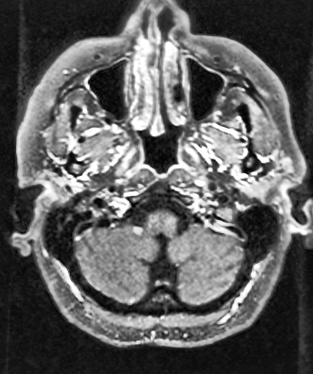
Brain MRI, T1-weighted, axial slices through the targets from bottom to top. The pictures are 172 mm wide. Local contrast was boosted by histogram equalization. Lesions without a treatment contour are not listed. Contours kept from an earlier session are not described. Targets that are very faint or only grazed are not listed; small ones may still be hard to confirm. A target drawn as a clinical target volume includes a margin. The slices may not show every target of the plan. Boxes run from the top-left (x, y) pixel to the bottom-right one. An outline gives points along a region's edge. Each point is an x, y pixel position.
A metastasis in the right cerebellopontine region, 6 x 5 mm: box (134, 225) to (143, 233).
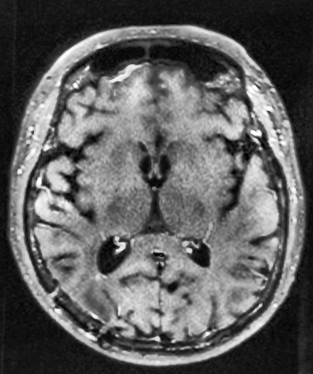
There is a metastasis in the right frontal lobe, 22 x 7 mm, at outline 126,65 142,65 142,67 132,71 131,74 123,80 105,80 103,78 104,75 107,75 109,77 113,77.
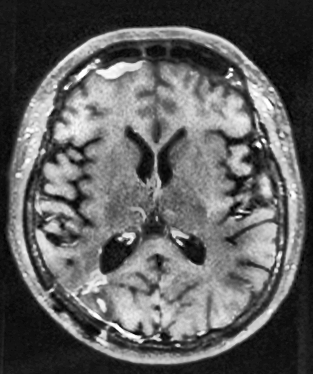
A metastasis in the right frontal lobe, 27 x 8 mm: box (98, 60) to (146, 77).
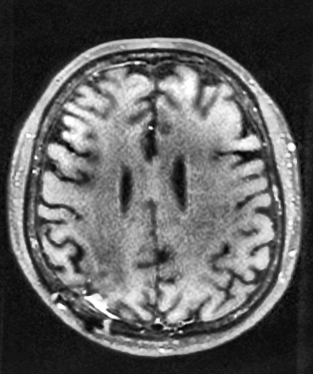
There is a metastasis in the right parietal lobe, 8 x 6 mm.
Largest target on these slices: metastasis in the right frontal lobe, 1.9 mL.